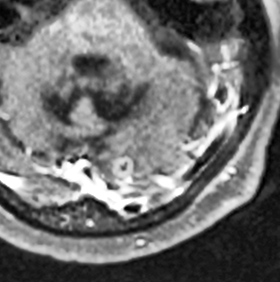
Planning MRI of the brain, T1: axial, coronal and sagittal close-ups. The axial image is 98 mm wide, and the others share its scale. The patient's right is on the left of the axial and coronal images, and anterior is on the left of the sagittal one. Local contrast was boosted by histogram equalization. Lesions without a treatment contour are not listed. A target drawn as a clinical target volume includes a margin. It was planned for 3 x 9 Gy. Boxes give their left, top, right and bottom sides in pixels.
Axial: 8 mm across and 8 mm from front to back.
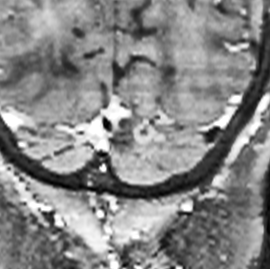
Coronal: 8 mm wide and 9 mm high, box left=133, top=116, right=156, bottom=142.
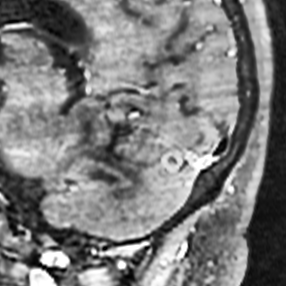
Sagittal: 9 mm from front to back and 10 mm high, box left=160, top=145, right=185, bottom=173.
Findings: The metastasis along the left side of the tentorium measures 8 mm from side to side, 9 mm from front to back and 10 mm in height, with a volume of 0.33 mL.